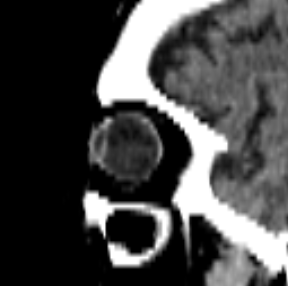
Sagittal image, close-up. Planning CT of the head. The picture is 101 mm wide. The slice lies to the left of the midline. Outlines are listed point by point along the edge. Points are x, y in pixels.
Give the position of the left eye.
outline 113,105 123,111 134,105 158,135 153,162 129,182 95,175 84,156 90,124
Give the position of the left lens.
outline 105,134 112,135 114,140 112,152 104,152 101,145
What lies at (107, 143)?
The left lens.